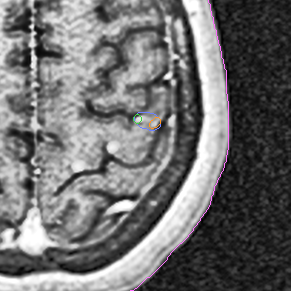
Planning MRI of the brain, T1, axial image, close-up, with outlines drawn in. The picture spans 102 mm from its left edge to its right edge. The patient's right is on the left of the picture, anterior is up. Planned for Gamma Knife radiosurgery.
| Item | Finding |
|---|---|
| Blue | the prescription isodose surface of an earlier Gamma Knife session (18 Gy, 68% line) |
| Orange | the contour of a metastasis in the left frontoparietal region, treated in an earlier session |
| Green | the contour of a metastasis in the left frontal lobe, treated in an earlier session |
| Magenta | the external contour of the head |